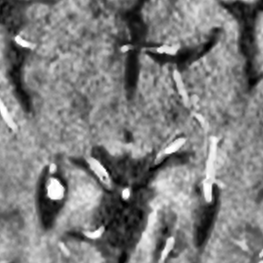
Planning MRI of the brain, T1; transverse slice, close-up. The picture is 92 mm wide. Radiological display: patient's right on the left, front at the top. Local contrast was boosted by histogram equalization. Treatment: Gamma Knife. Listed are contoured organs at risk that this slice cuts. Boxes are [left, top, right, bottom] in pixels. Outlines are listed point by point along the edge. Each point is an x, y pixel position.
{"brainstem": "box [72, 79, 196, 158]", "left optic tract": "outline 163,65 170,65 173,68 175,74 182,84 182,88 184,90 183,96 179,95 175,89 175,85 166,76 163,70"}